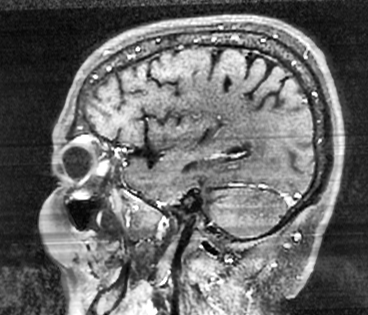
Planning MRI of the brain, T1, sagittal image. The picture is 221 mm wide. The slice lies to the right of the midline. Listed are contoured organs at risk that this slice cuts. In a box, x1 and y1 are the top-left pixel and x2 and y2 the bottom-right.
- The right eye is at box x1=57 y1=147 x2=95 y2=180.